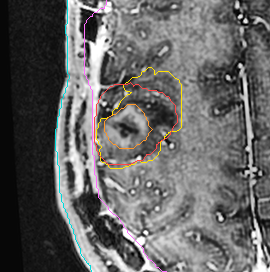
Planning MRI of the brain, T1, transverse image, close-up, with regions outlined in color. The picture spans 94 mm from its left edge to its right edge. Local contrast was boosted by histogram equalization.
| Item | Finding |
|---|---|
| Yellow | the region of high FLAIR signal |
| Orange | the gross tumor volume (GTV) of a tumor in the right frontoparietal region |
| Red | the planning target volume (PTV) |
| Magenta | the brain |
| Cyan | the external contour of the head |